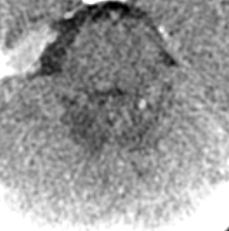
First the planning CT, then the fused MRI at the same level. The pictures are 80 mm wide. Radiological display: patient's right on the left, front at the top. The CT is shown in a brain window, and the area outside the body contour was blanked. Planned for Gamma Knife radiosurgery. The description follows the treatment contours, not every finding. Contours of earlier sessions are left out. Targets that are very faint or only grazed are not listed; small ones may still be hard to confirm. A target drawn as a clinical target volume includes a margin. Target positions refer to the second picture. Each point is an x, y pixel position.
The brainstem is at (121, 52).
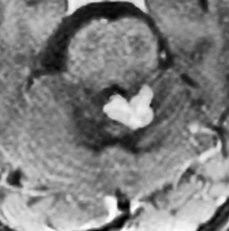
- A metastasis in the left cerebellar hemisphere, 18 x 15 mm: (135, 110).
- A metastasis on the left, 4 mm: (194, 127).